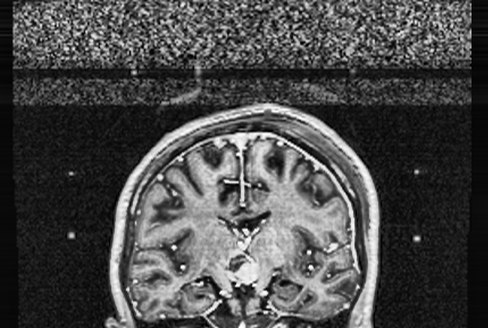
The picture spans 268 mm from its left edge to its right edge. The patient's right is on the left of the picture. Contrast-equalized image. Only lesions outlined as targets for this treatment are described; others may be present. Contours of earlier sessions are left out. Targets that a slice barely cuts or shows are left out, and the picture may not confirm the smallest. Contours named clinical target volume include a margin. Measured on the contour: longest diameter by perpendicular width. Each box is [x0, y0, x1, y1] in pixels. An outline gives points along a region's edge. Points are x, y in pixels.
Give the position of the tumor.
A tumor measures 21 x 18 mm; position: box [226, 250, 257, 287].
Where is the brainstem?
outline 210,270 226,270 233,283 232,293 236,298 247,298 255,294 255,288 258,285 258,283 255,282 257,270 276,270 274,278 263,291 265,294 262,296 264,306 255,320 243,318 232,322 225,306 231,296 227,291 218,289 215,281 209,276
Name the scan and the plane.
T1-weighted brain MRI for radiotherapy planning; coronal slice.
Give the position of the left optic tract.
box [273, 272, 282, 276]